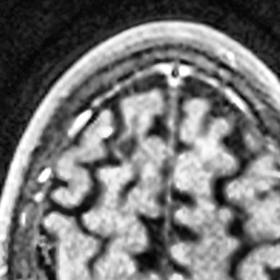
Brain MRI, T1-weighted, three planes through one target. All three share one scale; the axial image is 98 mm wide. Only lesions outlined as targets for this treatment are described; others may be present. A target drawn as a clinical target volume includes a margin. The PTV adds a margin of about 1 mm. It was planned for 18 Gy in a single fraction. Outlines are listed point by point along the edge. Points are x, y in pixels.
Axial: 5 mm across and 4 mm from front to back.
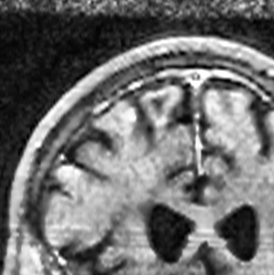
Coronal: 5 mm wide and 5 mm high, outline 127,105 134,105 136,108 134,119 123,119 122,117 122,110.
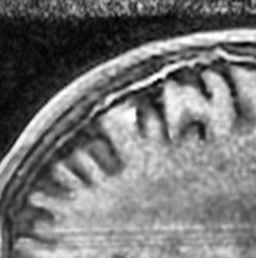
Sagittal: 4 mm from front to back and 5 mm high.
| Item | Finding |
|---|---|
| Target | metastasis in the right frontal lobe, 5 x 4 x 5 mm, 0.06 mL |